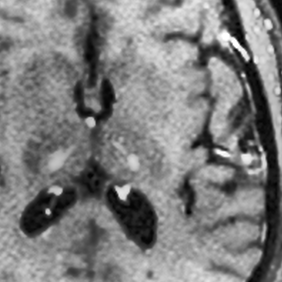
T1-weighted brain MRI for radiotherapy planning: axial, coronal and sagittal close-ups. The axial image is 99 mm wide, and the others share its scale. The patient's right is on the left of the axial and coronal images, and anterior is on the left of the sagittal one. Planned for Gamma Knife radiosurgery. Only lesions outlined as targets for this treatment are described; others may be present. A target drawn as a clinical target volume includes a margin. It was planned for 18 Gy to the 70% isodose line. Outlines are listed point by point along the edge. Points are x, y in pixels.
Axial: 3 mm across and 4 mm from front to back, outline 132,155 137,158 137,167 131,167 128,161.
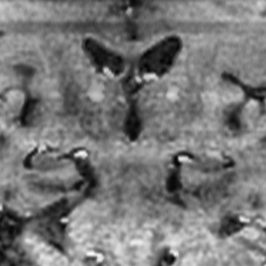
Coronal: 4 mm wide and 4 mm high.
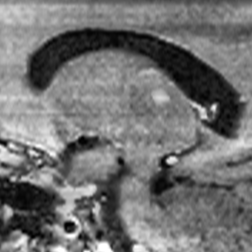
Sagittal: 4 mm from front to back and 4 mm high, outline 154,89 163,91 165,103 154,101.
Target: a metastasis in the left deep gray matter region, 4 x 4 x 4 mm (transverse, anteroposterior, craniocaudal), 0.03 mL.